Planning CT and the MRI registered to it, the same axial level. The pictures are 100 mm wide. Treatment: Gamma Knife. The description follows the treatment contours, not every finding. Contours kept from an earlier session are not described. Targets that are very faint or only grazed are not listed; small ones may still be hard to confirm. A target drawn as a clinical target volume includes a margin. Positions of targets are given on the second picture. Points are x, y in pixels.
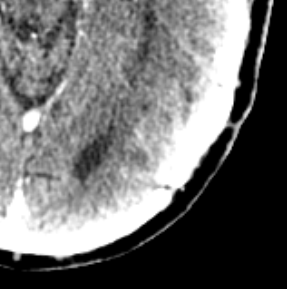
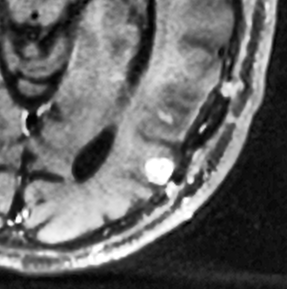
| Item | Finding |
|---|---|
| Target | metastasis in the left occipital lobe, 11 mm, (159, 169) |